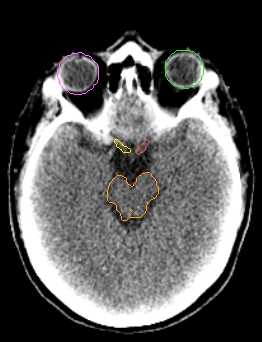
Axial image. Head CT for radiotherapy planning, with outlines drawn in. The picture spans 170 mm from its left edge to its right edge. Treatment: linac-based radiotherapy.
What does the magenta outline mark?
The right eye.
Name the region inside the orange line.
The brainstem.
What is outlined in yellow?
The right optic nerve.
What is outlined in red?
The left optic nerve.
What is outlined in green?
The left eye.